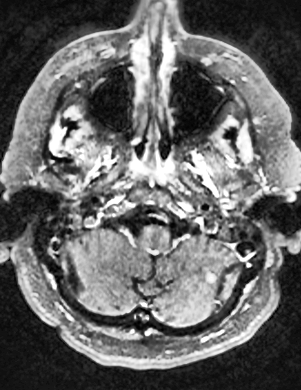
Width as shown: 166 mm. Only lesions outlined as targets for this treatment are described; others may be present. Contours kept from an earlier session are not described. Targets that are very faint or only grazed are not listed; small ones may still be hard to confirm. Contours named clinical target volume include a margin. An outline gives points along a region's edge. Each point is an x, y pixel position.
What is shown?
Planning MRI of the brain, T1; axial slice.
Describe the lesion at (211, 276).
A metastasis of 6 mm lies in the left cerebellar hemisphere.
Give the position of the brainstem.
outline (138, 221) (164, 221) (170, 247) (158, 253) (149, 246) (143, 251) (129, 246)